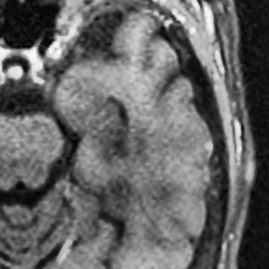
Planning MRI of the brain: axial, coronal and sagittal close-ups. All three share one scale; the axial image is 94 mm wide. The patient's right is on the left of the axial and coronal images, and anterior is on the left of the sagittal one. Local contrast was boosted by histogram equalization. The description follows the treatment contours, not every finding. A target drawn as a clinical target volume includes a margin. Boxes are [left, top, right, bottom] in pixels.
Axial: 3 mm across and 3 mm from front to back, box [206, 142, 214, 152].
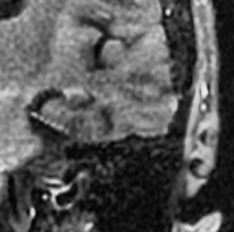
Coronal: 3 mm wide and 2 mm high, box [170, 102, 178, 108].
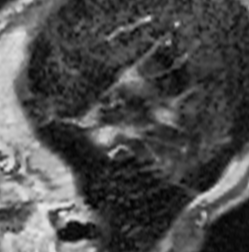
Sagittal: 3 mm from front to back and 2 mm high, box [100, 133, 109, 139].
Target: a metastasis in the left temporal lobe, 3 x 4 x 2 mm (transverse, anteroposterior, craniocaudal), 0.013 mL.